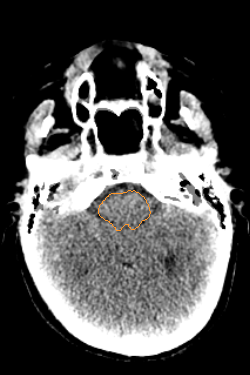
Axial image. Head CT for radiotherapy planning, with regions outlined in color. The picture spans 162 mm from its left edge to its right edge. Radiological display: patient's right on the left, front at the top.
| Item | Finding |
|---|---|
| Orange | the brainstem |